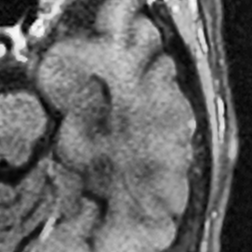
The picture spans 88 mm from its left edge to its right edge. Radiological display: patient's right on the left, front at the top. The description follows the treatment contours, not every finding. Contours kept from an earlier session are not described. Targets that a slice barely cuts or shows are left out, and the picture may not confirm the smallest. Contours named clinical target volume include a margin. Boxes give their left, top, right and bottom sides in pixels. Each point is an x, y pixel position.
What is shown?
Head MRI for radiotherapy planning, transverse image, close-up.
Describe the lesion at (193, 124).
In the left temporal lobe, a metastasis of 4 mm.